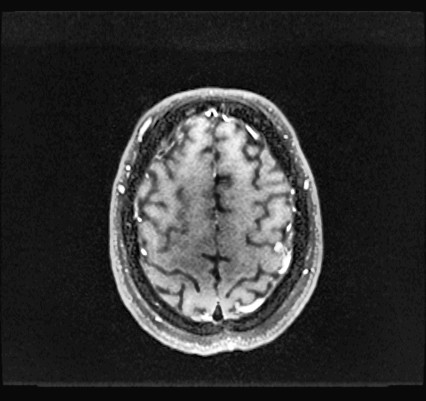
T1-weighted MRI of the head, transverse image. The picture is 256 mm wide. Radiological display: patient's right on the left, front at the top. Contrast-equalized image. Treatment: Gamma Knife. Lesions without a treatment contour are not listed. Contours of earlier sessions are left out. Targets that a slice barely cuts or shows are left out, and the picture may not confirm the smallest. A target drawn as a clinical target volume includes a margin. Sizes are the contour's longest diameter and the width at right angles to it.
A metastasis in the left frontal lobe measures 6 x 5 mm.